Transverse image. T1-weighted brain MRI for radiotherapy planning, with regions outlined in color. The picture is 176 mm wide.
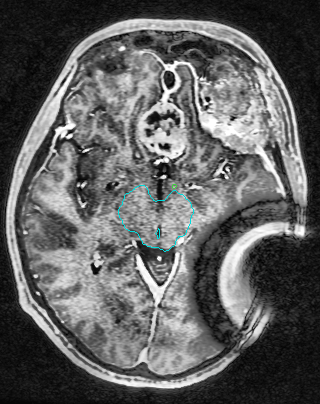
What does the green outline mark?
The planning risk volume of the optic apparatus, which adds a margin to it.
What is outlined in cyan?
The brainstem.